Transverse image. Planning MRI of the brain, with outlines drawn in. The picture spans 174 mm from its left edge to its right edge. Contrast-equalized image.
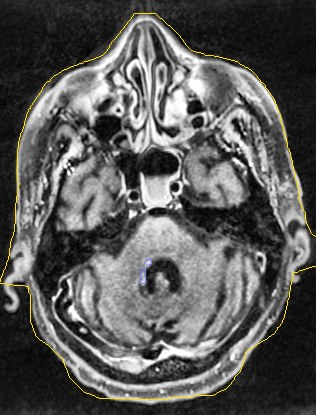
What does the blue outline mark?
The gross tumor volume (GTV) of a tumor in the right posterior fossa.
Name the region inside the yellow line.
The external contour of the head.